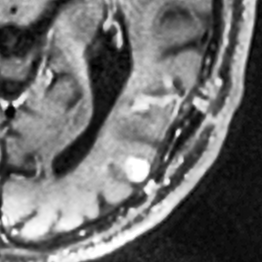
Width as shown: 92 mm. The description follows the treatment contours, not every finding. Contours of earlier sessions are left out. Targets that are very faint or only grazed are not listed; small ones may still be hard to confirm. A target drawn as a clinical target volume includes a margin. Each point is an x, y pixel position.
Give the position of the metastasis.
There is a metastasis in the left occipital lobe, 9 mm, at (139, 169).
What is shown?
Brain MRI, T1-weighted, axial image, close-up.